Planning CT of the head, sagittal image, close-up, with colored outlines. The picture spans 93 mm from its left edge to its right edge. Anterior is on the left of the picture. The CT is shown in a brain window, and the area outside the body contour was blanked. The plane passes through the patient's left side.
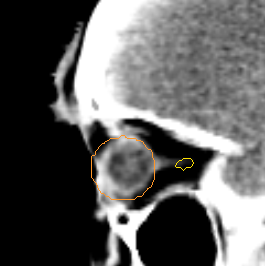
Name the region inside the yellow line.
The left optic nerve.
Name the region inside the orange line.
The left eye.